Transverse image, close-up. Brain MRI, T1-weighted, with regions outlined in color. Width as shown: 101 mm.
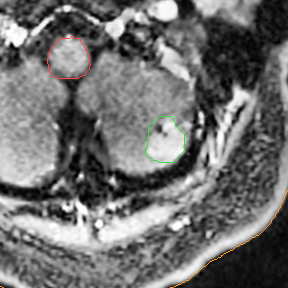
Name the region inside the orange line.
The external contour of the head.
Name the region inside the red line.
The brainstem.
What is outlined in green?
The gross tumor volume (GTV) of a metastasis in the left cerebellar hemisphere.